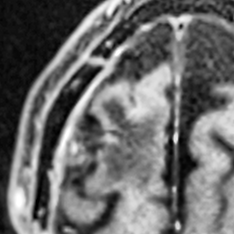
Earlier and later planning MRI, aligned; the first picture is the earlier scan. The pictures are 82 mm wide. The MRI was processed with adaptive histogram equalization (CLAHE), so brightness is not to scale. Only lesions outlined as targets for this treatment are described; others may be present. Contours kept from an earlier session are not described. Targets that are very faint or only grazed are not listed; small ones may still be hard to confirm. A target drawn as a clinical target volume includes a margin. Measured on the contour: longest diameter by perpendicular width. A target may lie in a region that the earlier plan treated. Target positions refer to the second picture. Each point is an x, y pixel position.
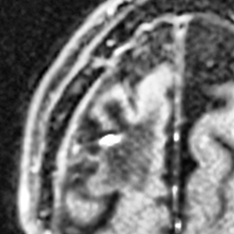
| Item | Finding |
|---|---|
| Target 1 | metastasis in the right frontal lobe, 8 x 4 mm, position (109, 140), not a target earlier |